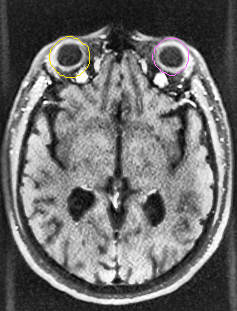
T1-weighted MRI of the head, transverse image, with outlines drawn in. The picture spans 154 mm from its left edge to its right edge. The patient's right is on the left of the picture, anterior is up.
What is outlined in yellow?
The right eye.
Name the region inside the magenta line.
The left eye.